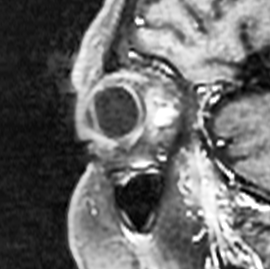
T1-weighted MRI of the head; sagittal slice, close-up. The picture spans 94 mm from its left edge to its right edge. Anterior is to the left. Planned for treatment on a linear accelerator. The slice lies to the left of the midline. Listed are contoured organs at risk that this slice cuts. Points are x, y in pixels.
Findings: The left eye is at (111, 115).